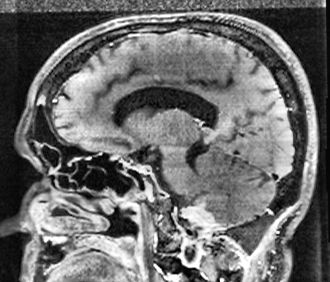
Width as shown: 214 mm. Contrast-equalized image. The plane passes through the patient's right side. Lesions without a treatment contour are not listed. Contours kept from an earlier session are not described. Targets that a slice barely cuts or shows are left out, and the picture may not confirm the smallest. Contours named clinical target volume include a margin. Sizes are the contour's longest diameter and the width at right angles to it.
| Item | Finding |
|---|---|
| Study | Sagittal image. Planning MRI of the brain, T1 |
| Target | resection cavity in the right posterior fossa, 27 x 16 mm |